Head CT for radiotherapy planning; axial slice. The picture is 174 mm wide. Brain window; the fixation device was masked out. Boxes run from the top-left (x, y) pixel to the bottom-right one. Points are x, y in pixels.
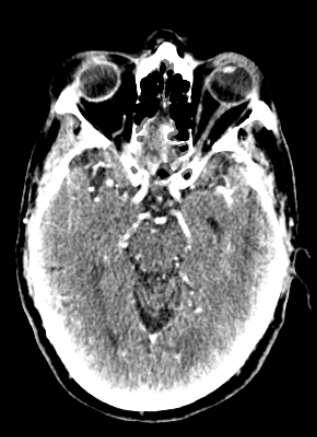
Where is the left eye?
box (199, 48) to (255, 104)
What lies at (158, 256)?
The brainstem.
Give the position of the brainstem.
box (129, 223) to (184, 277)
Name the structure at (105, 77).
The right eye.